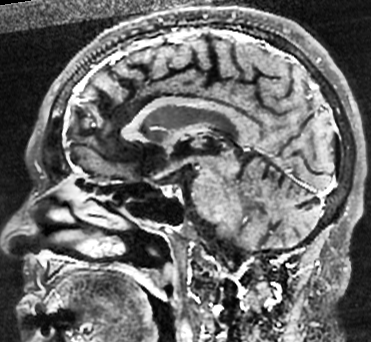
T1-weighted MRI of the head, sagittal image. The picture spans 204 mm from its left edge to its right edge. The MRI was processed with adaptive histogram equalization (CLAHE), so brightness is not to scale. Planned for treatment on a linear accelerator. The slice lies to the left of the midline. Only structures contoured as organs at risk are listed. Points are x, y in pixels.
{"optic chiasm": "(168, 170)", "brainstem": "(214, 188)"}